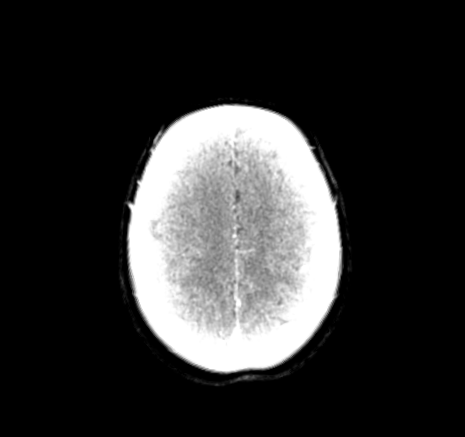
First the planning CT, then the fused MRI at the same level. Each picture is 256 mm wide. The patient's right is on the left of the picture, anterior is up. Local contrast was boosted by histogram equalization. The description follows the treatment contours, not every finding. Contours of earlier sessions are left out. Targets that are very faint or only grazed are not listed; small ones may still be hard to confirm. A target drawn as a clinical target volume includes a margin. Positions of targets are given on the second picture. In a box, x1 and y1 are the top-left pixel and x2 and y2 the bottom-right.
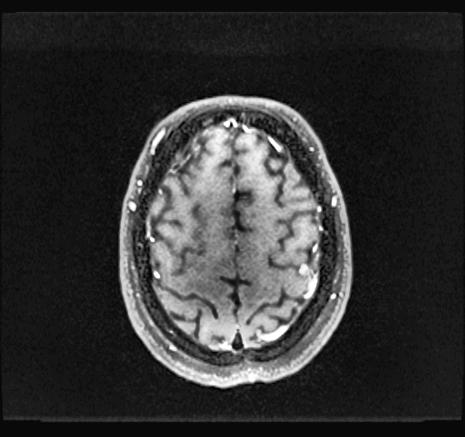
{"target": "metastasis in the left frontal lobe, 6 x 4 mm, box x1=299 y1=265 x2=308 y2=275"}